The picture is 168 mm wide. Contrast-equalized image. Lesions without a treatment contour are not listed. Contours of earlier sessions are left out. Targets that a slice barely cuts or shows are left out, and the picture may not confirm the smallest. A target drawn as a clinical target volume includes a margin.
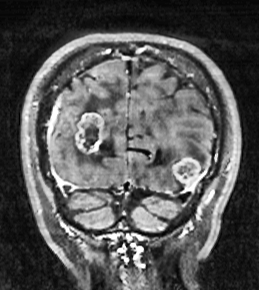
{"study": "Planning MRI of the brain, T1, coronal image", "target 1": "metastasis in the right parieto-occipital region, 27 x 18 mm", "target 2": "metastasis on the left, 19 x 18 mm"}